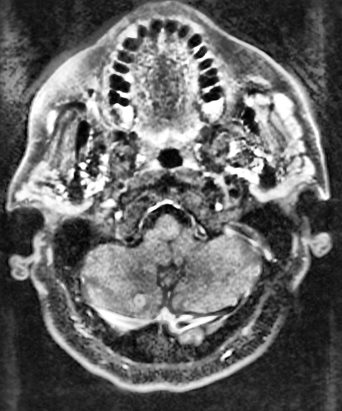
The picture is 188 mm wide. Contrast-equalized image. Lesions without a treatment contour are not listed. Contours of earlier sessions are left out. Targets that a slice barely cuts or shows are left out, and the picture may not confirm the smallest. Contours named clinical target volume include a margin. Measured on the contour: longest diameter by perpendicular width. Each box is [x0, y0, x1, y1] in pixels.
T1-weighted brain MRI for radiotherapy planning, axial image. There is a metastasis in the right cerebellar hemisphere, 8 x 7 mm, at box [134, 295, 147, 308].